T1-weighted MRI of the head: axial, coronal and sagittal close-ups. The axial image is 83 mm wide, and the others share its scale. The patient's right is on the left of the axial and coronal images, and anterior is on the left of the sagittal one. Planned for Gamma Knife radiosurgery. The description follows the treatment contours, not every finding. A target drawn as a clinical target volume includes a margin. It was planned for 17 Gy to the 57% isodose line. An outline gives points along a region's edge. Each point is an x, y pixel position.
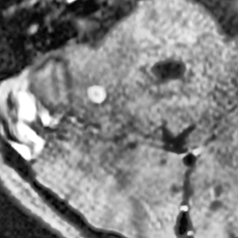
Axial: 7 mm across and 7 mm from front to back, outline (95, 83) (102, 84) (107, 91) (103, 103) (91, 103) (87, 97) (89, 87).
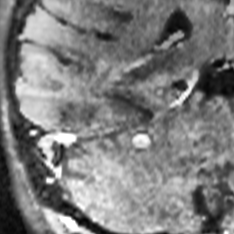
Coronal: 7 mm wide and 5 mm high.
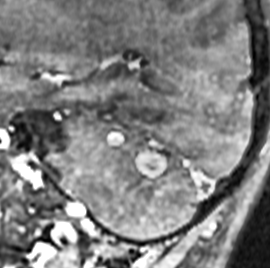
Sagittal: 7 mm from front to back and 5 mm high, outline (109, 132) (120, 132) (126, 142) (121, 145) (104, 143).
Findings: Target: a metastasis in the right cerebellar hemisphere, 7 x 7 x 5 mm (transverse, anteroposterior, craniocaudal), 0.11 mL.